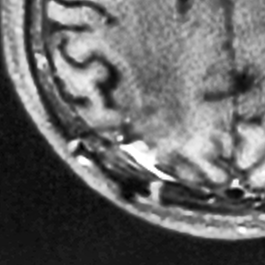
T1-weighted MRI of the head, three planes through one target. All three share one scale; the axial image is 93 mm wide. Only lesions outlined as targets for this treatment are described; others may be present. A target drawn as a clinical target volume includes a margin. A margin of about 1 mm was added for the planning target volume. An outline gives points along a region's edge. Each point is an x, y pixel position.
Axial: 7 mm across and 5 mm from front to back, outline 133,138 145,138 151,142 152,152 133,152.
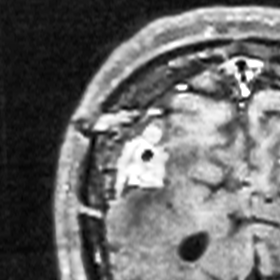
Coronal: 7 mm wide and 7 mm high, outline 152,127 158,127 164,136 164,145 161,148 145,147 143,136 145,131.
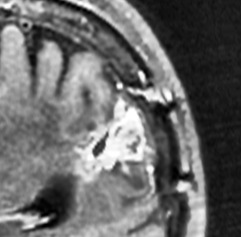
Sagittal: 5 mm from front to back and 7 mm high.
Findings: The metastasis in the right parietal lobe measures 8 mm from side to side, 5 mm from front to back and 7 mm in height, with a volume of 0.15 mL.